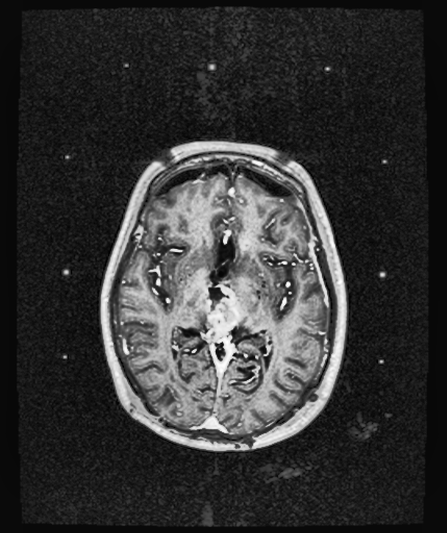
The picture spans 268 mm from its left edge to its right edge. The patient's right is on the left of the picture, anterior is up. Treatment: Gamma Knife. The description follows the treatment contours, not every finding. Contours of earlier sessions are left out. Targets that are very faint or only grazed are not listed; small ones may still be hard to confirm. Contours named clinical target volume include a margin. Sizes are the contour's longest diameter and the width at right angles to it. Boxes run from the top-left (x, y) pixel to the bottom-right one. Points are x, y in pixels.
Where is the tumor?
There is a tumor, 35 x 24 mm, at box (202, 283) to (240, 340).
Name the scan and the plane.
T1-weighted brain MRI for radiotherapy planning, axial image.